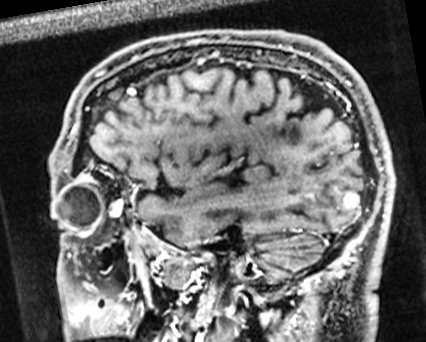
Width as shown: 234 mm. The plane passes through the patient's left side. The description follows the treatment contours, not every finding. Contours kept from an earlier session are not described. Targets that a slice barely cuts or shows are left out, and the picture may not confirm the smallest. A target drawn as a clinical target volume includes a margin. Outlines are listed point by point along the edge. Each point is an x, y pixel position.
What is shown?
Planning MRI of the brain, T1; sagittal slice.
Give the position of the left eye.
outline 74,178 96,185 105,196 103,217 86,230 67,228 54,212 56,193
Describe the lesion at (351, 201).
A metastasis in the left occipital lobe measures 10 mm.
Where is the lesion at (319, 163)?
In the left parieto-occipital region, a metastasis of 2 mm.